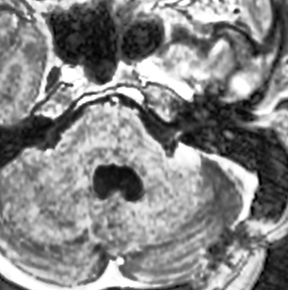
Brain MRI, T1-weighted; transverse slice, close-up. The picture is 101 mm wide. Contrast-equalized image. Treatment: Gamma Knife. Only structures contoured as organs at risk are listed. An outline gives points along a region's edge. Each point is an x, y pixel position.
- The brainstem is at outline 103,98 139,111 160,142 156,168 136,174 116,165 98,169 87,183 71,174 57,142 81,108.